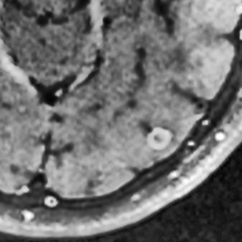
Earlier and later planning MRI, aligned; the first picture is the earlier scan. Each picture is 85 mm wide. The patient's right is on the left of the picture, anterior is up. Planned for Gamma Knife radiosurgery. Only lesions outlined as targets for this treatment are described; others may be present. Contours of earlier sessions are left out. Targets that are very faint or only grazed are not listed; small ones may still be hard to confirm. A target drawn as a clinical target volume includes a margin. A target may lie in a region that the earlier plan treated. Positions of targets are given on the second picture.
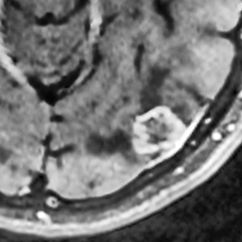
{"target 1": "outlined again, on the left, 20 x 17 mm; 0.28 mL earlier, 2.8 mL now"}